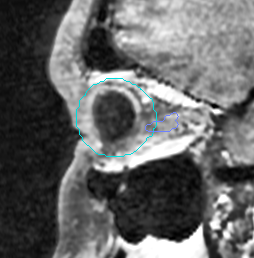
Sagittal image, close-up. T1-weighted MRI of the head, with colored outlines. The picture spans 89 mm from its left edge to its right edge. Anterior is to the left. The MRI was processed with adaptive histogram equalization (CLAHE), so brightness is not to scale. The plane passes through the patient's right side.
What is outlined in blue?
The right optic nerve.
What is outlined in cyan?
The right eye.